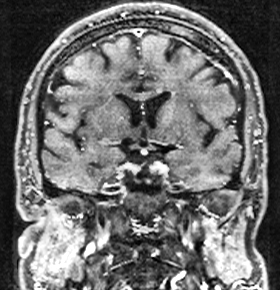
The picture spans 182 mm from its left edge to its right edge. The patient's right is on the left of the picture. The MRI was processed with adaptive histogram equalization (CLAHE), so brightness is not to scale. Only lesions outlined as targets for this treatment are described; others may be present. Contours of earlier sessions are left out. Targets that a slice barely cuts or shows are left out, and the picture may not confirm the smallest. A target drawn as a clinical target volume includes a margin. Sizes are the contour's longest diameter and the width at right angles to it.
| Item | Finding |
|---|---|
| Study | Coronal image. Planning MRI of the brain, T1 |
| Target | metastasis in or next to the ventricles, 6 mm |